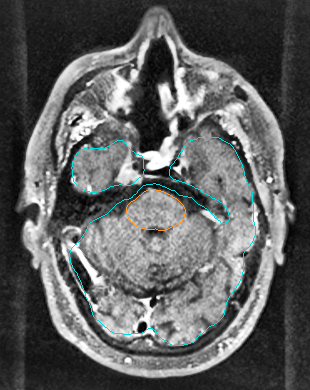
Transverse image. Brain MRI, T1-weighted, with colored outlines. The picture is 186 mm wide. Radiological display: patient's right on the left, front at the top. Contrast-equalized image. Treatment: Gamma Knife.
- Orange: the brainstem.
- Cyan: the brain.